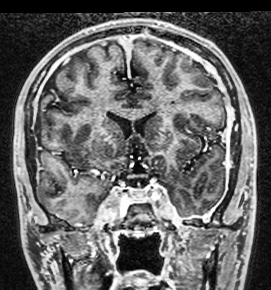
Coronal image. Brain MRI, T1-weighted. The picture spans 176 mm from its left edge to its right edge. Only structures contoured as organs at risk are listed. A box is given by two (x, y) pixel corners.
Optic chiasm: box (126, 172)-(149, 178).